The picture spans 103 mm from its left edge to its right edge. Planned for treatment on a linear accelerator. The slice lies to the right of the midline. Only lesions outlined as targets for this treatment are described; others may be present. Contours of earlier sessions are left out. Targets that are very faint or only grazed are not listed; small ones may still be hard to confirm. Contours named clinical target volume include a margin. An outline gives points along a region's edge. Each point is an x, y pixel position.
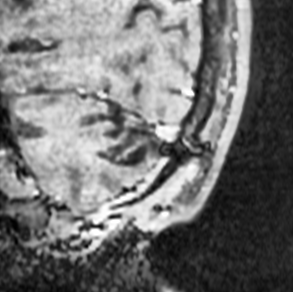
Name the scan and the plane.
Sagittal image, close-up. Planning MRI of the brain, T1.
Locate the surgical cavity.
There is a surgical cavity in the right cerebellar hemisphere, 30 x 25 mm, at outline 126,123 144,123 148,129 158,129 161,134 174,134 179,141 164,165 157,185 146,186 142,192 134,192 127,186 125,175 118,175 114,169 103,169 96,160 99,146 111,140.